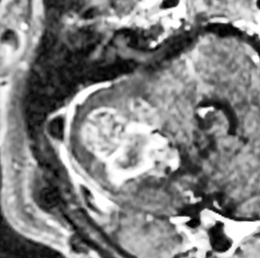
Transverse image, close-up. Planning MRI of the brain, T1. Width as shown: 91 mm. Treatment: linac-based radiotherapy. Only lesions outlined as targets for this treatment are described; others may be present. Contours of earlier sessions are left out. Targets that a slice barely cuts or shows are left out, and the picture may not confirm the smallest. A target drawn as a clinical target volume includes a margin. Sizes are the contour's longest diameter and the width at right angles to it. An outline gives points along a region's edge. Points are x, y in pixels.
A clinical target volume in the right posterior fossa, 39 x 34 mm: outline (131, 97) (148, 101) (160, 117) (164, 135) (179, 150) (179, 169) (173, 177) (148, 177) (113, 192) (103, 161) (78, 140) (78, 124) (93, 107) (125, 105).